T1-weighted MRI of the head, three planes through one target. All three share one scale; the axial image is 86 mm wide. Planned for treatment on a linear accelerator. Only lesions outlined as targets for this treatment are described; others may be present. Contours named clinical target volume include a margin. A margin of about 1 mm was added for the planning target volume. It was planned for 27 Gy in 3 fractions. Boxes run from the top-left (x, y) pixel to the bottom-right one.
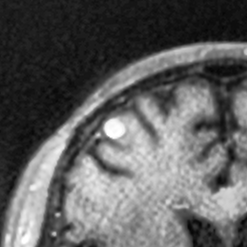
Axial: 6 mm across and 6 mm from front to back, box (108, 120) to (126, 138).
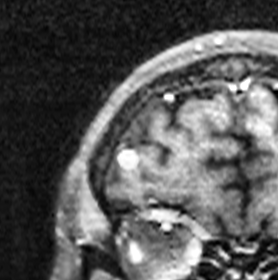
Coronal: 6 mm wide and 7 mm high.
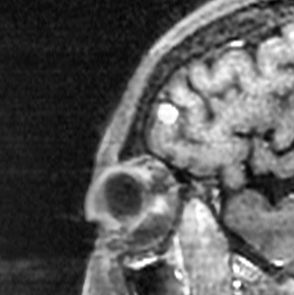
Sagittal: 6 mm from front to back and 7 mm high, box (159, 105) to (177, 125).
The metastasis in the right frontal lobe measures 7 mm from side to side, 6 mm from front to back and 7 mm in height, with a volume of 0.16 mL.